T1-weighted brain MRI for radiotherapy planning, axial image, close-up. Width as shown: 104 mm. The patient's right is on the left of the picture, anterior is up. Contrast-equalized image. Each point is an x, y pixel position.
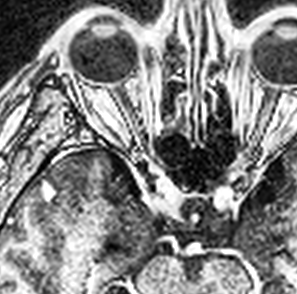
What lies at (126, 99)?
The right optic nerve.
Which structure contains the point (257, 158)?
The left optic nerve.
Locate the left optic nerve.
(257, 158); (280, 108)
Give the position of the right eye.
(112, 56)